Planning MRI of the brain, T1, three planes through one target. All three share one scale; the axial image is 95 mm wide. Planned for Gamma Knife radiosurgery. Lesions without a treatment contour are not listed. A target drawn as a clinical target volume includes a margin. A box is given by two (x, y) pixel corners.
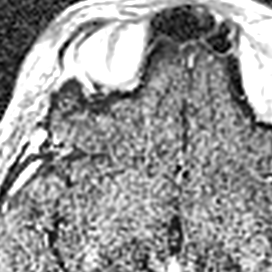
Axial: 3 mm across and 3 mm from front to back, box (108, 154)-(116, 162).
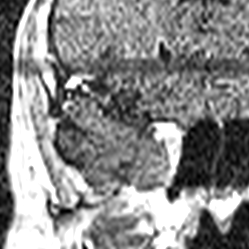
Coronal: 3 mm wide and 5 mm high, box (136, 80)-(144, 93).
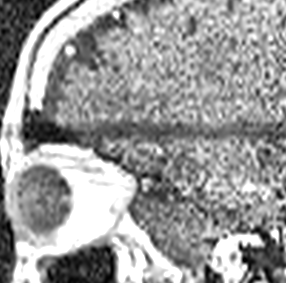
Sagittal: 3 mm from front to back and 5 mm high.
{"target": "metastasis on the right, 3 x 4 x 5 mm, 0.02 mL"}